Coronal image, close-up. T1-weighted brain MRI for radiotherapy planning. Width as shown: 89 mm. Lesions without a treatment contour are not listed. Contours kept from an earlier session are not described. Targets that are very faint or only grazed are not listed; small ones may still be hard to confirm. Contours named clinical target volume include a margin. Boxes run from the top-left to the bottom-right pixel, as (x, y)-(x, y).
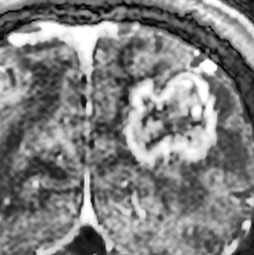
There is a metastasis in the left parietal lobe, 36 x 35 mm, at box (126, 73)-(218, 165).